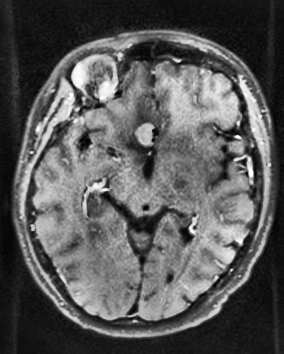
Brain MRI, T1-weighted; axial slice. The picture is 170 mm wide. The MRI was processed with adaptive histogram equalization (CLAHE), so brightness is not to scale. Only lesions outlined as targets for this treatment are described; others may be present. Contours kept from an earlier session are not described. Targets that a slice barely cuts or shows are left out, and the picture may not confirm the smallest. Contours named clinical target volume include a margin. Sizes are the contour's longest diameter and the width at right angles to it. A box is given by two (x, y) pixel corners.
Findings: A metastasis of 15 x 11 mm lies in the corpus callosum. Brainstem: box (113, 169)-(177, 220). Position of the right optic tract: box (119, 163)-(127, 171).
Impression: Metastasis in the corpus callosum.